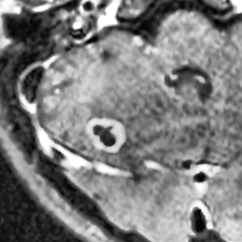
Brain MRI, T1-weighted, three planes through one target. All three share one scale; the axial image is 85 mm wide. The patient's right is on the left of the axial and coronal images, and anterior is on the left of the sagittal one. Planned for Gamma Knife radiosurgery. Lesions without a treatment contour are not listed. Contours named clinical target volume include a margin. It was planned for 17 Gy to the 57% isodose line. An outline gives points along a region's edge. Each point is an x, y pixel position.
Axial: 15 mm across and 13 mm from front to back.
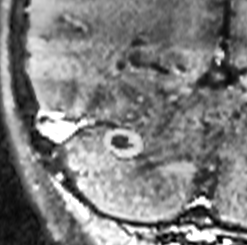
Coronal: 14 mm wide and 9 mm high, outline 109,130 135,130 144,149 135,157 114,154 103,144.
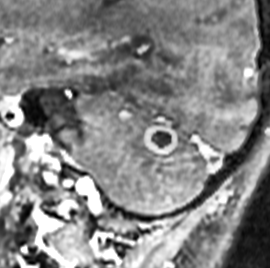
Sagittal: 12 mm from front to back and 10 mm high, outline 152,126 173,128 177,134 178,143 172,152 163,154 148,149 144,138 146,130.
Findings: The metastasis in the right cerebellar hemisphere measures 15 mm from side to side, 13 mm from front to back and 10 mm in height, with a volume of 0.80 mL.